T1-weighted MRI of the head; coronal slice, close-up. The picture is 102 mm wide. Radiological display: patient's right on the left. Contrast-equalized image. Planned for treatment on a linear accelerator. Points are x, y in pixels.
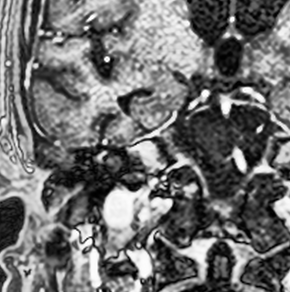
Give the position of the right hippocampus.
(142, 105)